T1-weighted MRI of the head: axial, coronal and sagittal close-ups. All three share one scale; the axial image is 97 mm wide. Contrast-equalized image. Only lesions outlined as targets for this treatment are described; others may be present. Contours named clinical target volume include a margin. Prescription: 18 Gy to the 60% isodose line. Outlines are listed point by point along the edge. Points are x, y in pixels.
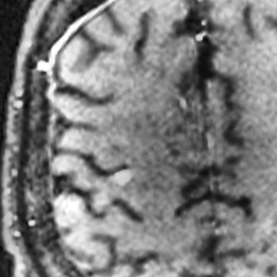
Axial: 6 mm across and 5 mm from front to back.
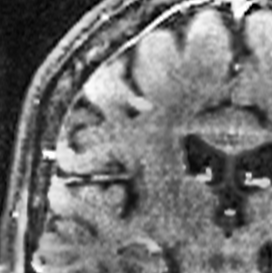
Coronal: 8 mm wide and 5 mm high, outline (132, 96) (146, 100) (151, 104) (151, 109) (138, 109) (130, 102).
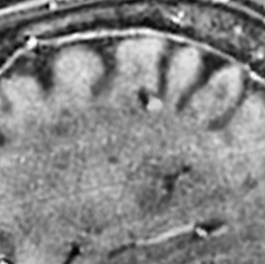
Sagittal: 5 mm from front to back and 3 mm high, outline (149, 99) (160, 99) (165, 106) (150, 110).
The metastasis in the right precentral gyrus measures 9 mm from side to side, 6 mm from front to back and 5 mm in height, with a volume of 0.06 mL.